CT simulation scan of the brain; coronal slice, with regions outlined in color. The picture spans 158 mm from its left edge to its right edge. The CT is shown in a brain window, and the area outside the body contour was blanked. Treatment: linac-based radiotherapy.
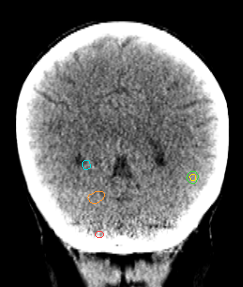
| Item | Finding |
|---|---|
| Yellow | the gross tumor volume (GTV) of a metastasis in the left temporal lobe |
| Green | the planning target volume (PTV) |
| Orange | the planning target volume (PTV) |
| Cyan | the gross tumor volume (GTV) of a metastasis in the right temporal lobe |
| Red | the planning target volume (PTV) |